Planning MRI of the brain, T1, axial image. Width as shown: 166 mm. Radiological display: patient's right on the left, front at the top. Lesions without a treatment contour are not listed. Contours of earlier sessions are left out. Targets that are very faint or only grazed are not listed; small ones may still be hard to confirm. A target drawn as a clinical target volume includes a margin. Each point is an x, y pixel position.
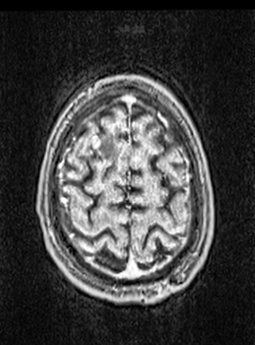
- A metastasis in the right frontal lobe, 13 x 11 mm: (90, 141).